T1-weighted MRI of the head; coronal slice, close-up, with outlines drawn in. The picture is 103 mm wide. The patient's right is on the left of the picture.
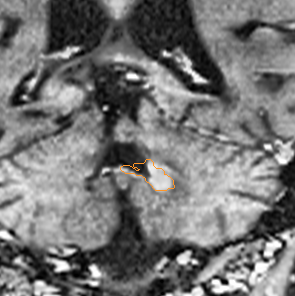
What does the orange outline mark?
The gross tumor volume (GTV) of a tumor in the left cerebellar hemisphere.